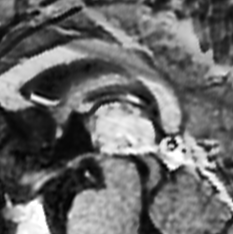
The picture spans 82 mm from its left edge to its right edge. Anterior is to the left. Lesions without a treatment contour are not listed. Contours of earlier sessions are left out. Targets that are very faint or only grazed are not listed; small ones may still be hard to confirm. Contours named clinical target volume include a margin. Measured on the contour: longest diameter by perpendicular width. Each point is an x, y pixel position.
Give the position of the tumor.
There is a tumor in or next to the ventricles, 25 x 12 mm, at (129, 139); (119, 112).
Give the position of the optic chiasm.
(27, 177)
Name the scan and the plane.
Head MRI for radiotherapy planning; sagittal slice, close-up.